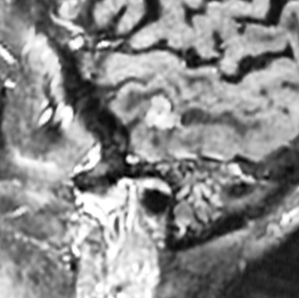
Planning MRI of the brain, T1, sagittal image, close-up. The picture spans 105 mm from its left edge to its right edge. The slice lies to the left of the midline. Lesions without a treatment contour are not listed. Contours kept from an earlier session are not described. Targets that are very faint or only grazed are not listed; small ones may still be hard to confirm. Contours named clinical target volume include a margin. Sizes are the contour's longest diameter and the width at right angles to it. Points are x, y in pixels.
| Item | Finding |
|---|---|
| Target | metastasis in the left temporal lobe, 15 x 12 mm, (160, 114) |